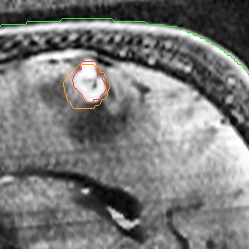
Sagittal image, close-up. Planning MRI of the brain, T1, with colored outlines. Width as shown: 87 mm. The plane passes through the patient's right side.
- Red: the gross tumor volume (GTV) of a metastasis in the right frontal lobe.
- Orange: the contour of a metastasis in the right frontal lobe, treated in an earlier session.
- Green: the external contour of the head.